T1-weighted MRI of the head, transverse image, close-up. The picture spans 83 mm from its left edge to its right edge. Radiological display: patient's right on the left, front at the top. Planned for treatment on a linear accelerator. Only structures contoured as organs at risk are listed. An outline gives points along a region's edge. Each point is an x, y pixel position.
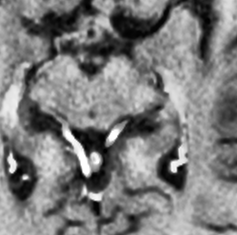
- Brainstem: outline 60,50 72,50 90,70 109,54 126,54 155,83 155,110 112,127 71,127 43,111 26,93 42,64.
- Right optic tract: outline 66,30 70,30 70,34 66,42 58,48 50,48 40,58 40,52 50,42 50,40 56,38.
- Position of the left optic tract: outline 109,30 118,30 123,39 130,46 135,48 139,52 145,54 145,56 151,60 152,66 135,54 129,52 123,44 119,44 111,36.